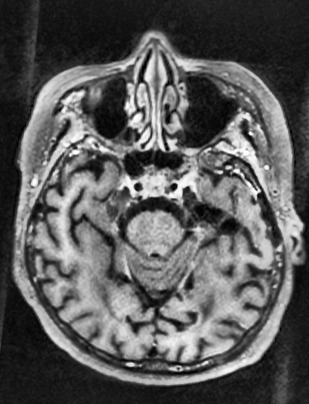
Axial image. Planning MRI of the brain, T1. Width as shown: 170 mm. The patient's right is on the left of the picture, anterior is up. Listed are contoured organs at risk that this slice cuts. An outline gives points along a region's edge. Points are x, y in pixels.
Position of the brainstem: outline 160,210 175,215 183,233 167,255 155,251 153,256 145,256 125,231 125,223 139,212.